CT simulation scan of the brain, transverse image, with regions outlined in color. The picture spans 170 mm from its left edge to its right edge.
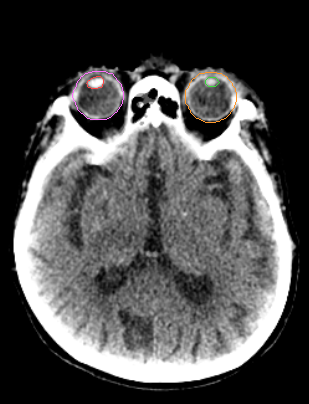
- Orange: the left eye.
- Magenta: the right eye.
- Green: the left lens.
- Red: the right lens.